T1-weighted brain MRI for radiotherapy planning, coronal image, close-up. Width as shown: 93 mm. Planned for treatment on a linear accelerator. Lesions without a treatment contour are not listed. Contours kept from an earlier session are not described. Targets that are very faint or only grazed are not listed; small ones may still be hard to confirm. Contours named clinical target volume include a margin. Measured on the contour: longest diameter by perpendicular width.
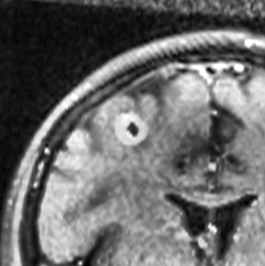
Findings: A metastasis in the right frontal lobe measures 13 mm.
Impression: Metastasis in the right frontal lobe.